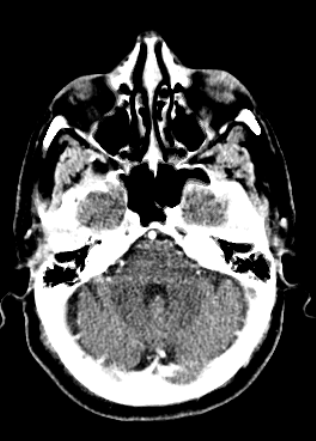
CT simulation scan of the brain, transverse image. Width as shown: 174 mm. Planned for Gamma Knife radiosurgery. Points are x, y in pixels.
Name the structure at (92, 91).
The right eye.
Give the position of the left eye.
(213, 83)
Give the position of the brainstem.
(151, 261)